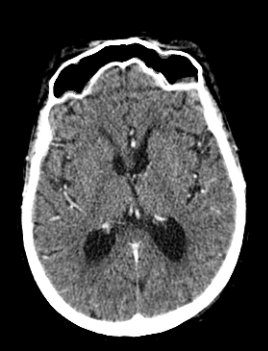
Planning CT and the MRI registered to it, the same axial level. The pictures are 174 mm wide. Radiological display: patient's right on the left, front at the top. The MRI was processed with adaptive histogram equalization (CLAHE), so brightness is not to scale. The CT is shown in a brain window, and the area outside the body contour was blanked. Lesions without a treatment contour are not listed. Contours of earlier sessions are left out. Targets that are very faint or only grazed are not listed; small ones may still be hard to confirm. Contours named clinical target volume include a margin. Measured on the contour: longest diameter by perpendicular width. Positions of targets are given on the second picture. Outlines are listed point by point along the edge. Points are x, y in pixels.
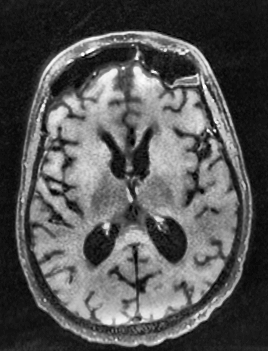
- A tumor in or next to the ventricles measures 5 mm; position: outline 136,185 139,186 139,192 135,191.